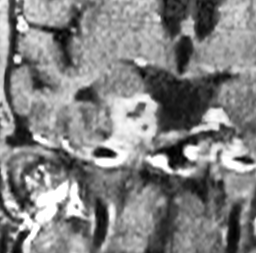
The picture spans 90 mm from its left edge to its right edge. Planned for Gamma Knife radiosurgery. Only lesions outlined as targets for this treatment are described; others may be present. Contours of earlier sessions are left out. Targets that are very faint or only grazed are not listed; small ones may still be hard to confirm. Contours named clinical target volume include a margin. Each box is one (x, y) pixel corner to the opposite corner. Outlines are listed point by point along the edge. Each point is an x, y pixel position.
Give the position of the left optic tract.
box (196, 70) to (210, 77)
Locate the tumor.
A tumor at the right skull base, 24 x 19 mm: box (107, 94) to (162, 162).
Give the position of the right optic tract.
outline 145,59 149,61 153,61 157,64 162,64 165,70 155,70 152,68 155,65 154,64 148,64 147,62 144,61
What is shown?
Coronal image, close-up. T1-weighted MRI of the head.